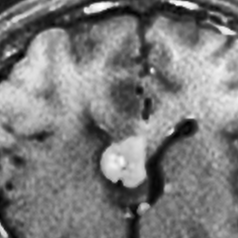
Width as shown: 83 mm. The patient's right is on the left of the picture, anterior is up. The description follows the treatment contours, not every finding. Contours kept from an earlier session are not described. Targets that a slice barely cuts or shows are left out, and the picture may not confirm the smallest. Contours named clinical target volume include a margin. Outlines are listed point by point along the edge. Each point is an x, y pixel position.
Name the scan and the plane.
T1-weighted brain MRI for radiotherapy planning; transverse slice, close-up.
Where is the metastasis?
A metastasis in the corpus callosum measures 21 x 18 mm; position: outline 134,131 151,141 151,172 141,186 121,188 100,169 100,154 116,137.